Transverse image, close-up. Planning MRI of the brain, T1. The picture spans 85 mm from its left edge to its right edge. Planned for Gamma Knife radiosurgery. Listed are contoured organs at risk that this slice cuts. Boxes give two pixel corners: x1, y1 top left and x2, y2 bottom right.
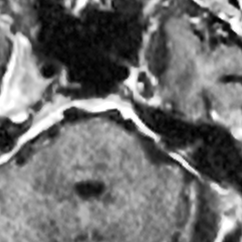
The brainstem is at box x1=41 y1=121 x2=139 y2=185.